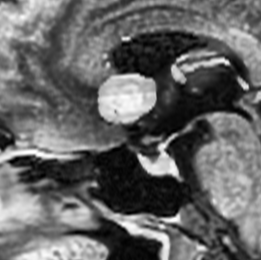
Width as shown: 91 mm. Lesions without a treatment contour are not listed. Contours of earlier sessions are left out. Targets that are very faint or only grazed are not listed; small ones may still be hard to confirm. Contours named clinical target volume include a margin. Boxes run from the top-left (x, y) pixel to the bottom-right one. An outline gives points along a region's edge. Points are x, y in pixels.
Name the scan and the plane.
Sagittal image, close-up. Planning MRI of the brain, T1.
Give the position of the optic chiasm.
outline 157,128 160,130 160,132 154,132 152,133 147,139 140,139 139,138 141,135 141,134 143,134 145,132 148,132 150,130 155,130
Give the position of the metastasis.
There is a metastasis in the corpus callosum, 24 x 19 mm, at box (94, 70) to (160, 124).